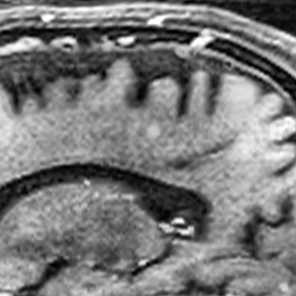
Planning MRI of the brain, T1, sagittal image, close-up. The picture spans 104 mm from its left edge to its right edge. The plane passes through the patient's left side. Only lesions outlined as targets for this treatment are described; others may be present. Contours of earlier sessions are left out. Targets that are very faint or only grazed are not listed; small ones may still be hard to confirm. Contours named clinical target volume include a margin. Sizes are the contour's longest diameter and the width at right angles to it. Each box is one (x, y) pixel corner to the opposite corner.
There is a metastasis in the left frontal lobe, 4 mm, at box (150, 126) to (159, 137).